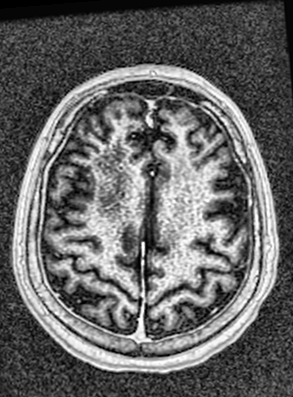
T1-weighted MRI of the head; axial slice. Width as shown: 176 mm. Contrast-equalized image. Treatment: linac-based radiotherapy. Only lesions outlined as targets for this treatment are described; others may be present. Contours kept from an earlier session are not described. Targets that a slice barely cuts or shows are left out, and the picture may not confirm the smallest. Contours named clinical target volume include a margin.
- There is a clinical target volume on the right, 58 x 32 mm.